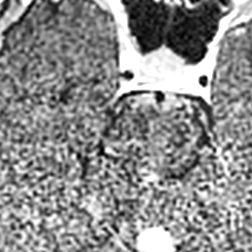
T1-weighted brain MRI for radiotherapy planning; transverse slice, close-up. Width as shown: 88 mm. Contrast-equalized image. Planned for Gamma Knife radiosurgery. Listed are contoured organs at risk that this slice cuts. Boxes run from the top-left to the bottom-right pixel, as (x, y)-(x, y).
{"brainstem": "box (110, 107)-(207, 176)"}